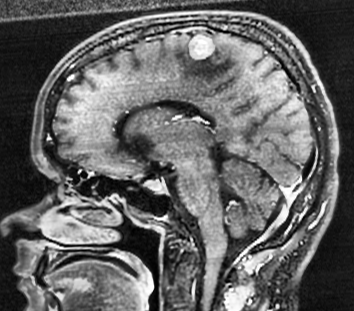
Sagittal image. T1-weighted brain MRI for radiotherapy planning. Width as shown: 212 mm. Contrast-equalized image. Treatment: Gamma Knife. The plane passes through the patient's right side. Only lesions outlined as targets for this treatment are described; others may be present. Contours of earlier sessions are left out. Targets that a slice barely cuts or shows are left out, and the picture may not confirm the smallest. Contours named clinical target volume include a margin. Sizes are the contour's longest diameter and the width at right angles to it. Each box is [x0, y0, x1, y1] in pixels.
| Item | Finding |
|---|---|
| Target | metastasis in the right frontal lobe, 17 x 15 mm, box [186, 32, 214, 57] |